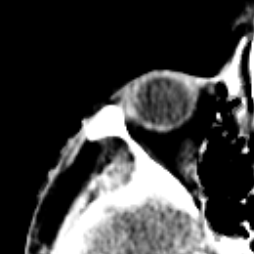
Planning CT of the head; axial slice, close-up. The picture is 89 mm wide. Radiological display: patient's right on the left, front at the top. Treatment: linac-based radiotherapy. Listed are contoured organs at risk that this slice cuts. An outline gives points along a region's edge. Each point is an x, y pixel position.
{"right eye": "outline 154,69 183,75 198,94 198,112 179,133 150,133 129,110 137,78"}